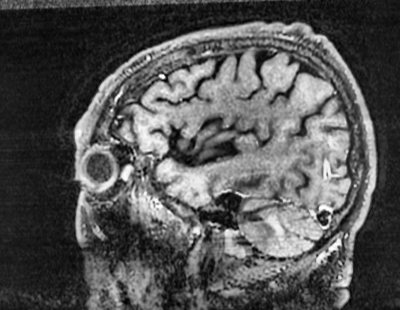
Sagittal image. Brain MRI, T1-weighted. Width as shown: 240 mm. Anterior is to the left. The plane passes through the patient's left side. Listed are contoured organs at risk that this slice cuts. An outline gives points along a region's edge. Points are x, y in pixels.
Position of the left eye: outline 86,152 106,152 113,162 113,176 100,189 85,186 79,179 76,167.